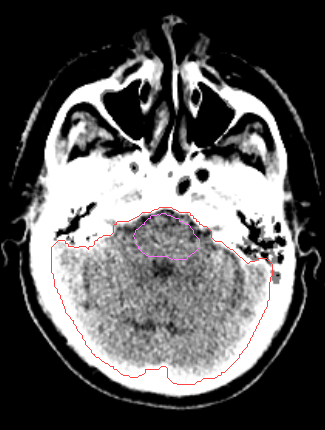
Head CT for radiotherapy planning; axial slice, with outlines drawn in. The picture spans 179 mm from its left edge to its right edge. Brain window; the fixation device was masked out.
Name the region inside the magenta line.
The brainstem.
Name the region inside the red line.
The brain.